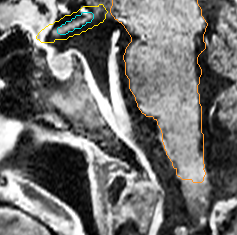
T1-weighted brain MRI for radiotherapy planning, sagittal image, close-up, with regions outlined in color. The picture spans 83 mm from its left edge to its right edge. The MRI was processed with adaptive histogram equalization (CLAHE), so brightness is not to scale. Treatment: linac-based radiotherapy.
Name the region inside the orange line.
The brainstem.
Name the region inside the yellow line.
The planning risk volume of the optic apparatus, which adds a margin to it.
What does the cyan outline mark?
The optic chiasm.